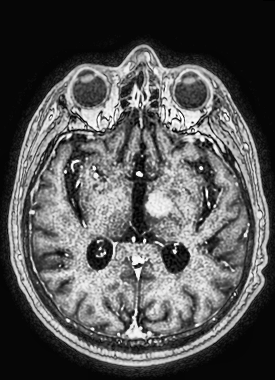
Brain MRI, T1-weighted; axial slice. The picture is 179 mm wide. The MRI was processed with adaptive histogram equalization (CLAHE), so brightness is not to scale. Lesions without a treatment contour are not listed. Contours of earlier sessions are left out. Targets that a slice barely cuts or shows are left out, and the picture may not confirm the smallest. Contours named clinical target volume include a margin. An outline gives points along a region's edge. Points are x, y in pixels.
{"target": "tumor on the left, 19 x 17 mm, outline 152,190 165,192 174,203 174,208 170,214 157,218 146,209 148,196"}